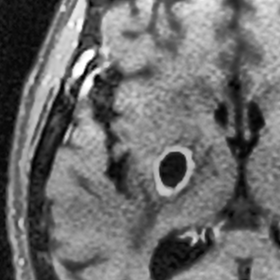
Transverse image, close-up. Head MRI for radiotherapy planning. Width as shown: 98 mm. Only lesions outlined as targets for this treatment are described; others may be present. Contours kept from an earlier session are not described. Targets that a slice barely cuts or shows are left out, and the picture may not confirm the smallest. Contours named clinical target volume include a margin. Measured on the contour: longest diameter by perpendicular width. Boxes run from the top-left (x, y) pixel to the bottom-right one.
{"target": "metastasis in the right deep gray matter region, 19 x 14 mm, box (153, 148) to (192, 199)"}